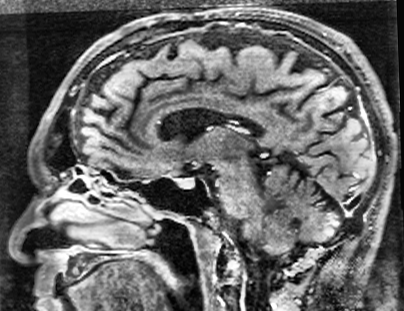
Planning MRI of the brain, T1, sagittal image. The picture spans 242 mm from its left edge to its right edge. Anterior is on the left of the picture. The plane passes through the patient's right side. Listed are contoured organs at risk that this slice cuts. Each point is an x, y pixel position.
The right optic tract is at (196, 167). Brainstem: (240, 194). Optic chiasm: (192, 168).